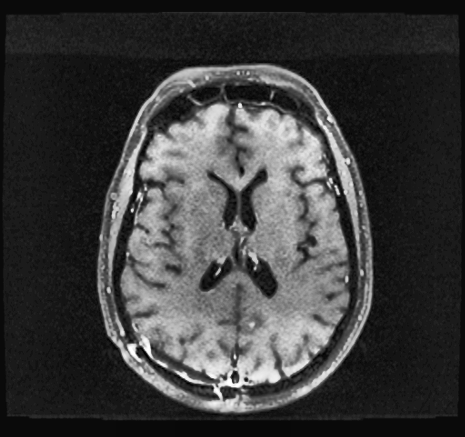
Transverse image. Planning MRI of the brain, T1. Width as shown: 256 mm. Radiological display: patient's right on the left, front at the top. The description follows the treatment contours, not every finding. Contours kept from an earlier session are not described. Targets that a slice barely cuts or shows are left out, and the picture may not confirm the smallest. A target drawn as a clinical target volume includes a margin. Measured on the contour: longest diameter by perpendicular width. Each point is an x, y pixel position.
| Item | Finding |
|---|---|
| Target | metastasis in the left parietal lobe, 4 mm, (252, 324) |